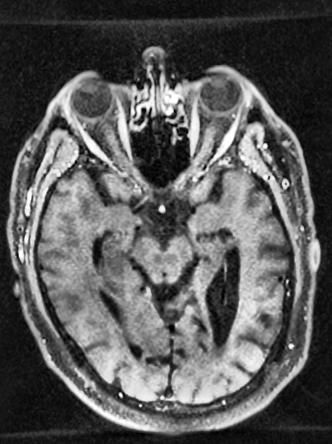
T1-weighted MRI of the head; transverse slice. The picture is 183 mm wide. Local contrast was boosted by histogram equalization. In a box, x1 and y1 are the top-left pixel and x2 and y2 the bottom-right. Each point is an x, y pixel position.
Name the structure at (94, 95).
The right eye.
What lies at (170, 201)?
The optic chiasm.
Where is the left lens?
box x1=214 y1=78 x2=223 y2=83
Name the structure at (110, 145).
The right optic nerve.
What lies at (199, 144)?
The left optic nerve.